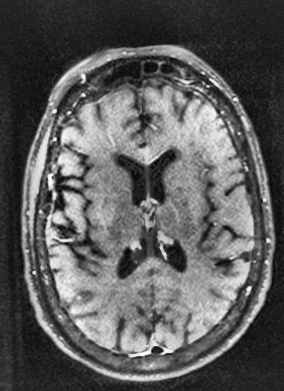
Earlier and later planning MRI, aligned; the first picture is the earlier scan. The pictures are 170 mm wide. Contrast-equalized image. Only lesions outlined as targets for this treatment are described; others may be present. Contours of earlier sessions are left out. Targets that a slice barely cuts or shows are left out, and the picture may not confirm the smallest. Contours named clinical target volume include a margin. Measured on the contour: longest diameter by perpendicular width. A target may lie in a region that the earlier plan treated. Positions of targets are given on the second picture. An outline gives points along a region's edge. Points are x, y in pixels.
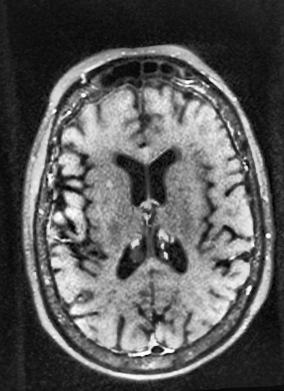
- New target on the later scan: a metastasis in the right thalamus, 4 mm, position outline 108,182 110,182 112,185 111,188 108,188 107,187 107,183. The earlier plan had no target at this site.